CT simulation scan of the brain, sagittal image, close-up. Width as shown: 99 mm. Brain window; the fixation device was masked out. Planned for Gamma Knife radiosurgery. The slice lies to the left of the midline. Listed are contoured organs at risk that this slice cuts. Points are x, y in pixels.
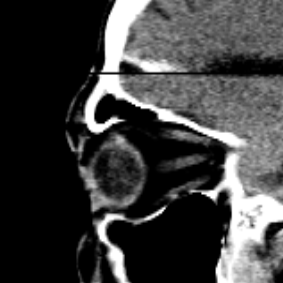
Position of the left eye: (116, 179). The left optic nerve is at (190, 164).